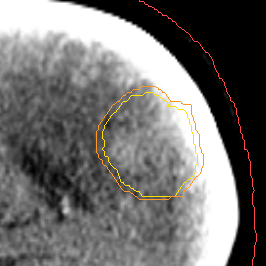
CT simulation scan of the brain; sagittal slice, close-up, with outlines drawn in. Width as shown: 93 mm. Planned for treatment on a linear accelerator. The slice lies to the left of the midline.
{"yellow": "the gross tumor volume (GTV) of a metastasis in the left parietal lobe", "orange": "the combined planning target volume of several targets", "red": "the external contour of the head"}